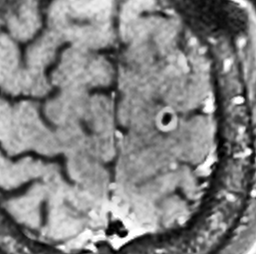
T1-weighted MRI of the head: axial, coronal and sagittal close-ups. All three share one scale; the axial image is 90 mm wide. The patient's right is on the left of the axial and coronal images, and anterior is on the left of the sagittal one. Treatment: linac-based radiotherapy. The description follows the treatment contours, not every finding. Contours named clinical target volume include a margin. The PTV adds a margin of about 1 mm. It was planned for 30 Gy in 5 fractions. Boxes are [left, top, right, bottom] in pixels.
Axial: 9 mm across and 9 mm from front to back.
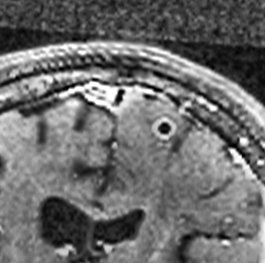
Coronal: 9 mm wide and 8 mm high, box [152, 120, 178, 144].
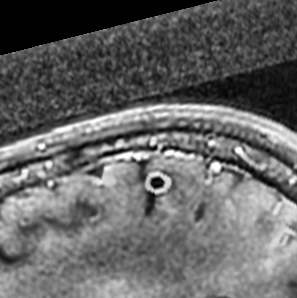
Sagittal: 10 mm from front to back and 9 mm high.
Findings: The metastasis in the left parietal lobe measures 9 mm from side to side, 10 mm from front to back and 9 mm in height, with a volume of 0.30 mL.